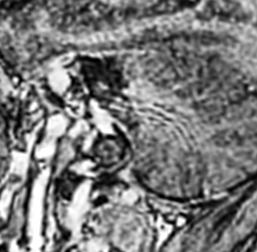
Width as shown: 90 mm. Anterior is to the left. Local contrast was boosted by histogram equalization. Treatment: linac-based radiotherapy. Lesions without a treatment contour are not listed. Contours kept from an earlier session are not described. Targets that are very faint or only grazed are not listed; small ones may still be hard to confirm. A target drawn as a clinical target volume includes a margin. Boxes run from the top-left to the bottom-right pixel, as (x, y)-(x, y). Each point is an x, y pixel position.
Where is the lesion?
A lesion in the right internal auditory canal measures 8 x 5 mm; position: box (91, 83)-(114, 95).
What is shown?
Sagittal image, close-up. Planning MRI of the brain, T1.